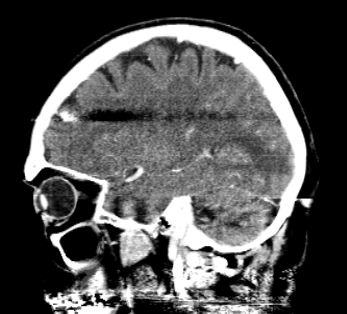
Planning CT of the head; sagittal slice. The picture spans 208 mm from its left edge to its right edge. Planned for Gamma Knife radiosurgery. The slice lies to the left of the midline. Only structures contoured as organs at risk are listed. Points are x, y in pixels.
Findings: Left lens: (45, 202).